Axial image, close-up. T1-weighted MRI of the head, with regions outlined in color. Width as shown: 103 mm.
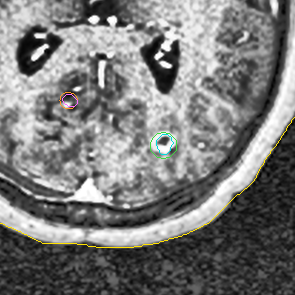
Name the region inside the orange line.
A prescription isodose surface of an earlier Gamma Knife session.
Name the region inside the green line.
A prescription isodose surface of an earlier Gamma Knife session.
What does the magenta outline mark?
The contour of a metastasis in the right parieto-occipital region, treated in an earlier session.
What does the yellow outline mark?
The external contour of the head.
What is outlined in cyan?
The contour of a metastasis in the left parieto-occipital region, treated in an earlier session.